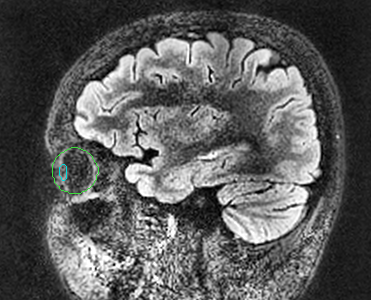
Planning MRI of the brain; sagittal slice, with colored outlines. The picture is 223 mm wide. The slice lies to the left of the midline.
- Green: the left eye.
- Cyan: the left lens.